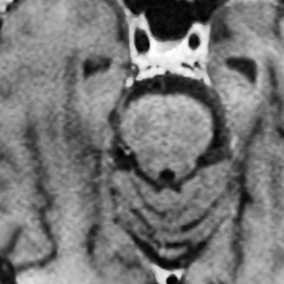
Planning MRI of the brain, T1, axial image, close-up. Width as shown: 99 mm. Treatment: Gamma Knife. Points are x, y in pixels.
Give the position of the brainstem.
(163, 131)